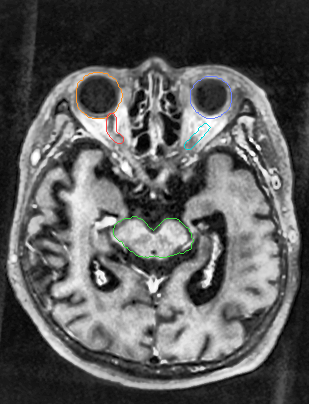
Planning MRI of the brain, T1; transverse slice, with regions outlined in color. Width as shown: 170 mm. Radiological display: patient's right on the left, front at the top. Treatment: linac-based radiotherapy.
{"green": "the brainstem", "orange": "the right eye", "blue": "the left eye", "red": "the right optic nerve", "cyan": "the left optic nerve"}